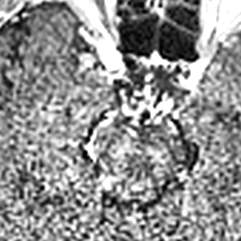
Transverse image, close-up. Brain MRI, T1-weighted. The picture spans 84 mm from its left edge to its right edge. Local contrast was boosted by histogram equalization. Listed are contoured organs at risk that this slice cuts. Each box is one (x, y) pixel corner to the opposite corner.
The brainstem is at box (93, 125) to (188, 196).